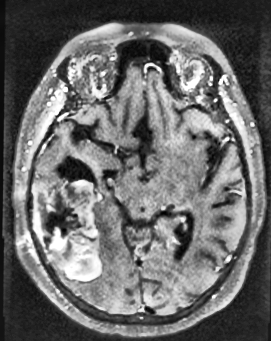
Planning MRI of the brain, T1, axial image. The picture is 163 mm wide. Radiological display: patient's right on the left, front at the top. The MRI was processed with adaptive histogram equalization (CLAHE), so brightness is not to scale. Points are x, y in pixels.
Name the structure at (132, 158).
The right optic tract.
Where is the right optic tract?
(132, 158)
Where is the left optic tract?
(158, 163)